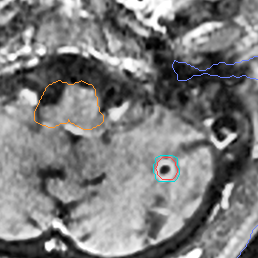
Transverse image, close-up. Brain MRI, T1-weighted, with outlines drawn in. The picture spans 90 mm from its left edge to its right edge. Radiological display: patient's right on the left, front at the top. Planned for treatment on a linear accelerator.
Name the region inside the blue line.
The external contour of the head.
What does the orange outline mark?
The brainstem.
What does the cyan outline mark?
The planning target volume (PTV).
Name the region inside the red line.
The gross tumor volume (GTV) of a metastasis in the left cerebellar hemisphere.